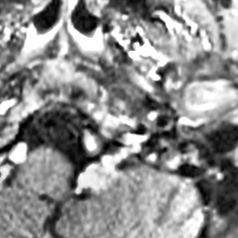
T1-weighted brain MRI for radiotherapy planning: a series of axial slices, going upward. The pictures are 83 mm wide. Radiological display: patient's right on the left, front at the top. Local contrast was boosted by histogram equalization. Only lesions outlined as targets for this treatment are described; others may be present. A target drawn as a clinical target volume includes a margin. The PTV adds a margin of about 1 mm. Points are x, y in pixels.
Axial: 24 mm across and 20 mm from front to back (largest piece), (109, 164); (92, 138).
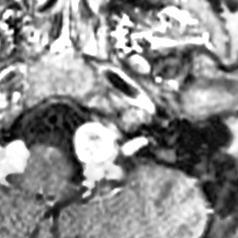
Axial: 25 mm across and 23 mm from front to back, (99, 145).
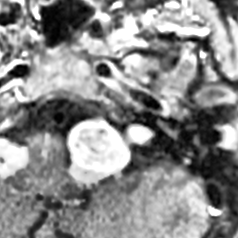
Axial: 31 mm across and 24 mm from front to back, (99, 148).
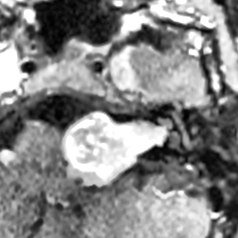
Axial: 37 mm across and 26 mm from front to back, (99, 147).
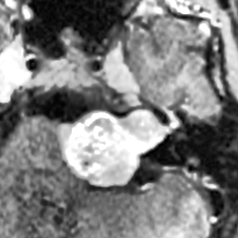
Axial: 38 mm across and 27 mm from front to back.
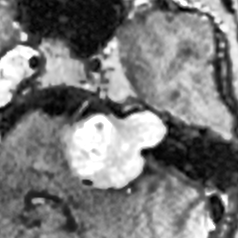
Axial: 35 mm across and 26 mm from front to back, (109, 147).
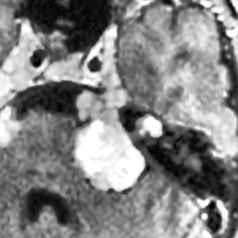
Axial: 24 mm across and 35 mm from front to back.
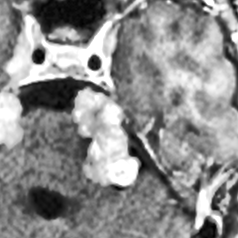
Axial: 22 mm across and 34 mm from front to back.
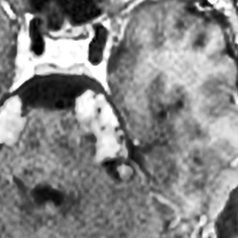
Axial: 15 mm across and 23 mm from front to back.
- Target: a tumor on the left, 39 x 36 x 34 mm (transverse, anteroposterior, craniocaudal), 13.2 mL.
- The target touches the contour of the brainstem.